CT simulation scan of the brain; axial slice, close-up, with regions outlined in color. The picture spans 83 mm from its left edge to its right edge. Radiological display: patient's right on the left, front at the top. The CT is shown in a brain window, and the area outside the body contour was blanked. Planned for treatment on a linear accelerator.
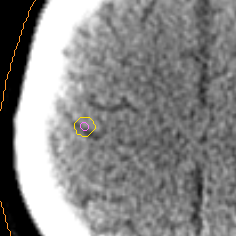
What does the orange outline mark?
The external contour of the head.
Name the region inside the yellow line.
The combined planning target volume of several targets.
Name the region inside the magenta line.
The gross tumor volume (GTV) of a metastasis in the right posterior frontal lobe.